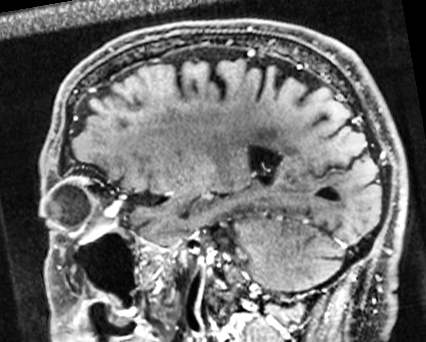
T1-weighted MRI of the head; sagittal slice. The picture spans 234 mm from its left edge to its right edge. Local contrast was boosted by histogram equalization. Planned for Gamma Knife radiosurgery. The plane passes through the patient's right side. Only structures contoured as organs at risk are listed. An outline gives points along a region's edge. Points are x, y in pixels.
Findings: The right eye is at outline (65, 173) (83, 175) (99, 196) (96, 214) (78, 228) (62, 228) (44, 211) (46, 187). The right lens is at outline (54, 189) (66, 189) (62, 202) (57, 202) (54, 198).